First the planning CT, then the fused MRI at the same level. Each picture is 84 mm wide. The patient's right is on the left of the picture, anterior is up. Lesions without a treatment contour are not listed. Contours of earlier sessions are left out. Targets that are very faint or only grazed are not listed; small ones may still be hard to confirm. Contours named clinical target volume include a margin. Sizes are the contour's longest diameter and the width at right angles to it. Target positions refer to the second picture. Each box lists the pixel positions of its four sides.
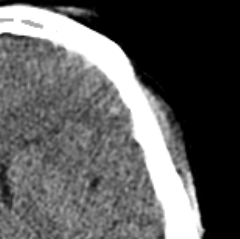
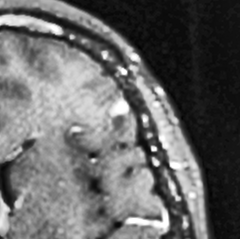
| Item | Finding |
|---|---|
| Target | metastasis in the left frontal lobe, 7 x 6 mm, box left=110, top=99, right=129, bottom=117 |